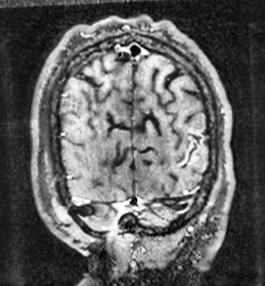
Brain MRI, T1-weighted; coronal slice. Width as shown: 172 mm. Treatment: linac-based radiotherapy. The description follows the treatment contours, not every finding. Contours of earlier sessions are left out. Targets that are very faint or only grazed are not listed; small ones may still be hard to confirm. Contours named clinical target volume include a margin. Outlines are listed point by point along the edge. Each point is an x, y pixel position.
{"target": "surgical cavity in the right cerebellar hemisphere, 29 x 19 mm, outline 74,202 101,202 100,210 114,217 113,224 108,224 106,227 86,227 80,215 73,211"}